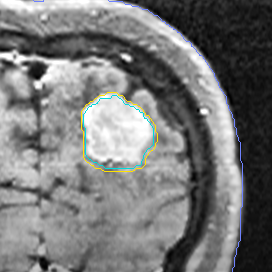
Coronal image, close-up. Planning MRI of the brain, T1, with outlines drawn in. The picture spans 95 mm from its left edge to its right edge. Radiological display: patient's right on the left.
{"cyan": "the gross tumor volume (GTV) of a metastasis in the left precuneus", "yellow": "the combined planning target volume of several targets", "blue": "the external contour of the head"}